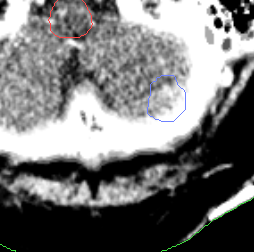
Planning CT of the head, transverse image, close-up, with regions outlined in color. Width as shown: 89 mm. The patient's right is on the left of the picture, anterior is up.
{"blue": "the gross tumor volume (GTV) of a metastasis in the left cerebellar hemisphere", "green": "the external contour of the head", "red": "the brainstem"}